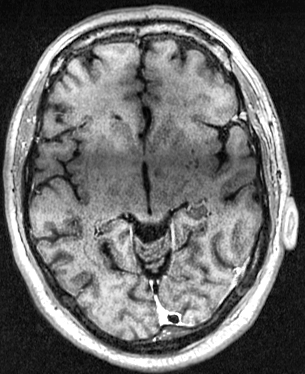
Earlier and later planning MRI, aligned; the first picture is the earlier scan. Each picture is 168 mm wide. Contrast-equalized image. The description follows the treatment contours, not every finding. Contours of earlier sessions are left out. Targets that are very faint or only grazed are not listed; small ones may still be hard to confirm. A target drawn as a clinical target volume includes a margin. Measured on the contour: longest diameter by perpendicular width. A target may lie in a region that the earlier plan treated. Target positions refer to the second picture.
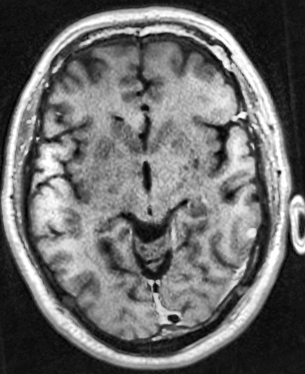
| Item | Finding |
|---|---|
| Target 1 | new metastasis in the left posterior temporal lobe, 7 x 6 mm, not a target earlier |